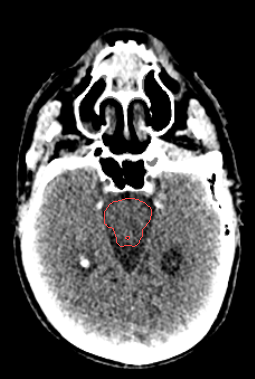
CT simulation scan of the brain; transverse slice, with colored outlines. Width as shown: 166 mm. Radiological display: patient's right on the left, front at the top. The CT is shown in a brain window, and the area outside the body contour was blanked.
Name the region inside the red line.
The brainstem.